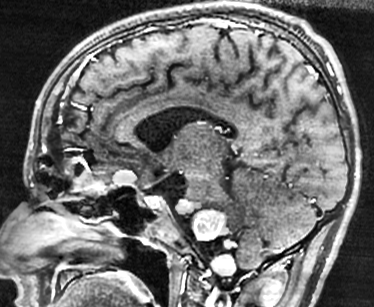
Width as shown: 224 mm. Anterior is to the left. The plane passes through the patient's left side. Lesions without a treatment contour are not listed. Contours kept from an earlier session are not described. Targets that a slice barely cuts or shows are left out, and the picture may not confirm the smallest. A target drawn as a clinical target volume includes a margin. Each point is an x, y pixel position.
T1-weighted brain MRI for radiotherapy planning; sagittal slice. There is a tumor on the left, 35 x 22 mm, at (205, 225); (226, 244).